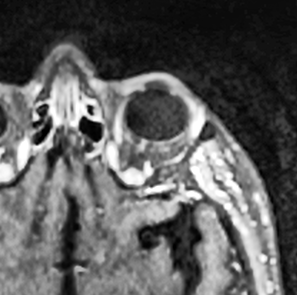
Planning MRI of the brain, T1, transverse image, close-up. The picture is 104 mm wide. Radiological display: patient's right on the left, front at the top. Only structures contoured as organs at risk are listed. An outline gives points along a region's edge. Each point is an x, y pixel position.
Left lens: outline (151, 89) (165, 91) (171, 101) (163, 105) (146, 101) (144, 92). Left eye: outline (154, 80) (182, 92) (190, 122) (175, 147) (152, 153) (121, 135) (118, 111) (131, 88).